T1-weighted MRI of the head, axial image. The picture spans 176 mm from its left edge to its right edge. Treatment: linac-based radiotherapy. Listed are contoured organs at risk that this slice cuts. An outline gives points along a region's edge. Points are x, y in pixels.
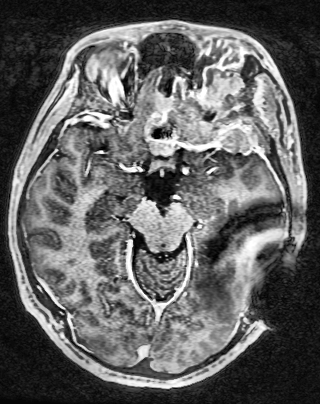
{"optic chiasm": "outline (173, 155) (178, 156) (178, 162) (173, 170) (150, 171) (149, 160) (151, 156) (155, 156) (160, 163) (166, 163)", "brainstem": "outline (148, 197) (159, 202) (164, 214) (174, 200) (193, 222) (171, 254) (151, 252) (130, 224) (138, 202)"}